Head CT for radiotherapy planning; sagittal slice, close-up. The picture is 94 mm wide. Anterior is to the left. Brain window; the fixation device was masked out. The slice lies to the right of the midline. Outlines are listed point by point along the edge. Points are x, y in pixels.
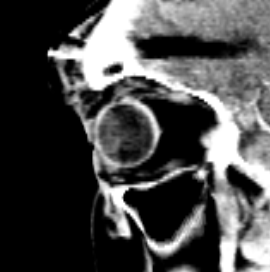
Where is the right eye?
outline 107,92 140,95 164,122 162,156 135,180 101,177 79,155 79,118